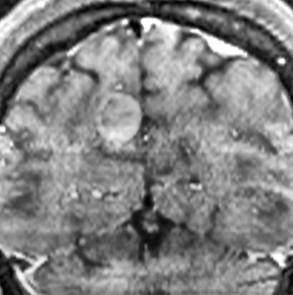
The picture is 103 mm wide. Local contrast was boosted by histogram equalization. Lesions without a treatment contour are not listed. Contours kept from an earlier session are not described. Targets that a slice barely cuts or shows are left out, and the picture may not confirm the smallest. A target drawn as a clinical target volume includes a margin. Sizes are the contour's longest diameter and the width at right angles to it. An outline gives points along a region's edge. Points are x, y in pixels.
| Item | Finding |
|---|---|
| Study | Planning MRI of the brain; coronal slice, close-up |
| Target | metastasis on the right, 18 mm, outline 112,93 132,96 142,111 142,125 128,142 109,142 95,124 99,103 |